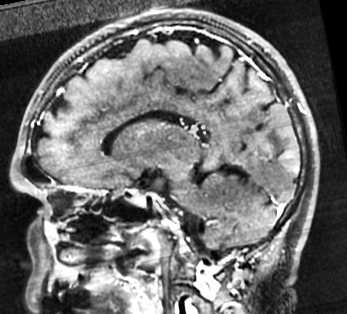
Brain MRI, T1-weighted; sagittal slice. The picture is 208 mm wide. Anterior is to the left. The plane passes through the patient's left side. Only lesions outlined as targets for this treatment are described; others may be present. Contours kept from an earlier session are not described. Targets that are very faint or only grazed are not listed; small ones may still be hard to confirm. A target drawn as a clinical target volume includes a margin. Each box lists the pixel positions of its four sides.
- In the left occipital lobe, a metastasis of 17 x 14 mm.
- The brainstem is at box left=161, top=160, right=203, bottom=210.